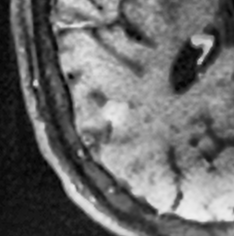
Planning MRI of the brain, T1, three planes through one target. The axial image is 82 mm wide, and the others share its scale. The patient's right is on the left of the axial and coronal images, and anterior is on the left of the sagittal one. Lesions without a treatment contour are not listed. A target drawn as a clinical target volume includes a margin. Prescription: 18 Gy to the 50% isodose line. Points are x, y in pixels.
Axial: 9 mm across and 9 mm from front to back, (115, 112).
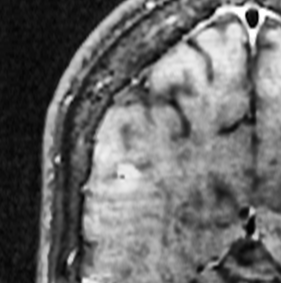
Coronal: 8 mm wide and 10 mm high, (128, 175).
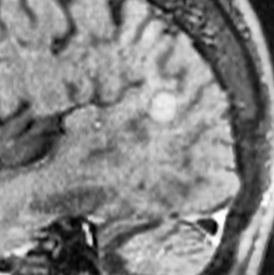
Sagittal: 9 mm from front to back and 10 mm high, (164, 104).
{"target": "metastasis in the right temporoparietal region, 9 x 9 x 10 mm, 0.39 mL"}